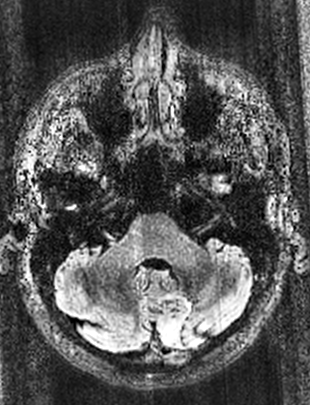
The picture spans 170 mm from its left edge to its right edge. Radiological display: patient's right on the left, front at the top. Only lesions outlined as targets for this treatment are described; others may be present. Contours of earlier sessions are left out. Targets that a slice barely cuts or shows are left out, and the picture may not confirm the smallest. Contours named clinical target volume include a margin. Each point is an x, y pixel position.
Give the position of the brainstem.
(159, 237)
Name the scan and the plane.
Axial image. Planning MRI of the brain.
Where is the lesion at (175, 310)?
In the left posterior fossa, a resection cavity of 33 x 24 mm.